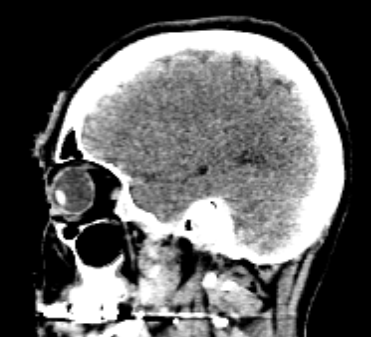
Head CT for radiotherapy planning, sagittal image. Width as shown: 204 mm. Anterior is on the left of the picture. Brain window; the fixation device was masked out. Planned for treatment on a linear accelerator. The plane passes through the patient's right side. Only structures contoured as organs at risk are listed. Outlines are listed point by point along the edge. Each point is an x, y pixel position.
- The right eye is at outline 66,164 89,168 102,184 98,207 79,221 55,213 44,194 53,173.
- The right lens is at outline 54,185 63,185 65,192 61,196 55,196 53,194.